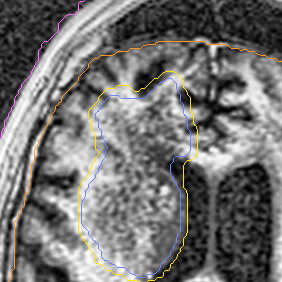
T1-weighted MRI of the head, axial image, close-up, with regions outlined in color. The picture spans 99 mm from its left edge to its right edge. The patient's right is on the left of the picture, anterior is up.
- Blue: the clinical target volume on the right.
- Yellow: the planning target volume (PTV).
- Orange: the brain.
- Magenta: the external contour of the head.